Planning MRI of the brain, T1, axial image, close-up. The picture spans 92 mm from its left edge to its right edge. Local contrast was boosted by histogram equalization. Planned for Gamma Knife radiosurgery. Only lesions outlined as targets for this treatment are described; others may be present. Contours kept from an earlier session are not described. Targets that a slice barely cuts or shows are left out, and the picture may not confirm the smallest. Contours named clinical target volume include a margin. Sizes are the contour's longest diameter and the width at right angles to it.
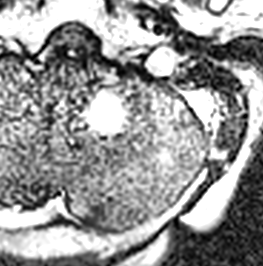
On the left, a metastasis of 8 x 6 mm.